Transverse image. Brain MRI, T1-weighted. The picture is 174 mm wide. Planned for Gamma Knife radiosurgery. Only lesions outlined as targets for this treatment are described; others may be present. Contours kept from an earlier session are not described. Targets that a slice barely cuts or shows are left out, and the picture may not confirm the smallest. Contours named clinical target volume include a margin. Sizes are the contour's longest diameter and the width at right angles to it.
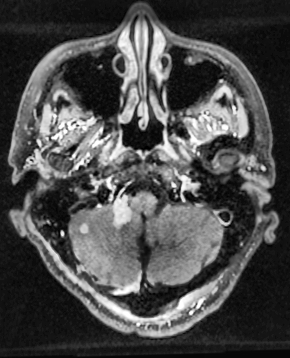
- In the right posterior fossa, a resection cavity of 21 x 13 mm.